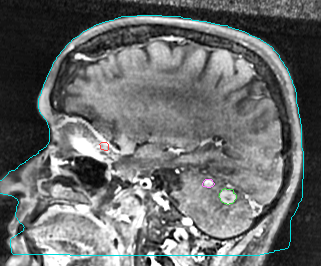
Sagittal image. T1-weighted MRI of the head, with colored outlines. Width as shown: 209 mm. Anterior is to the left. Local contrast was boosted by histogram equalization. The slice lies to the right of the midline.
{"magenta": "the gross tumor volume (GTV) of a metastasis in the right cerebellar hemisphere", "green": "the gross tumor volume (GTV) of a metastasis in the right cerebellar hemisphere", "red": "the right optic nerve", "cyan": "the external contour of the head"}